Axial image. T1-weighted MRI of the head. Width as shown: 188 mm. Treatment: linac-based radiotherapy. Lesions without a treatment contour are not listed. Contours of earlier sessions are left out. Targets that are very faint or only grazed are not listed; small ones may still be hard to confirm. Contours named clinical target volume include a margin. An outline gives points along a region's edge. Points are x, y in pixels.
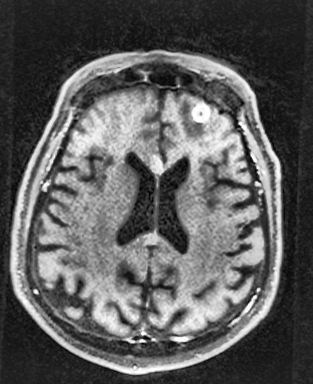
There is a metastasis in the left frontal lobe, 13 x 11 mm, at outline 202,102 210,106 211,115 205,121 195,121 193,115 194,108 196,104.